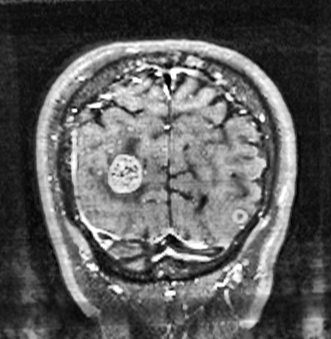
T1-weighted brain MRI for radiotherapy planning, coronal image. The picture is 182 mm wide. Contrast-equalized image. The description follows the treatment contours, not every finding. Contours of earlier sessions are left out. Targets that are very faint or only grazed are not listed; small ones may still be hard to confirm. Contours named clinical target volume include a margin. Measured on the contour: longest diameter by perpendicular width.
Findings: A metastasis in the right parieto-occipital region measures 22 x 20 mm. On the left, a metastasis of 9 mm.
Impression: 2 targets described on this slice.